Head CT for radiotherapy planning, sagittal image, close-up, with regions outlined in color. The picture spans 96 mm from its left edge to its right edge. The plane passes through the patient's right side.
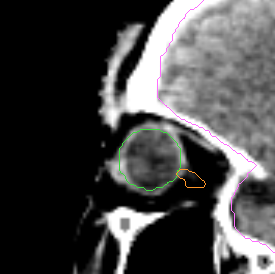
- Green: the right eye.
- Orange: the right optic nerve.
- Magenta: the brain.